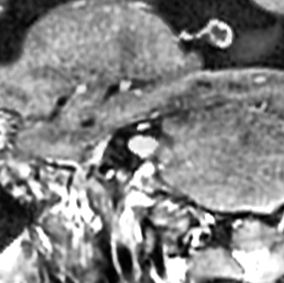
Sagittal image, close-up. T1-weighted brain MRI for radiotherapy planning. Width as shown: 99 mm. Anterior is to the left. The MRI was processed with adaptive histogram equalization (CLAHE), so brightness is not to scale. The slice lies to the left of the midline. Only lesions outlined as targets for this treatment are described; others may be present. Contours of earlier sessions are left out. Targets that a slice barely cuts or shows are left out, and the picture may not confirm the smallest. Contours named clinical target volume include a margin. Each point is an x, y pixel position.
- A tumor in the region of the left internal auditory canal and cerebellopontine angle measures 10 x 7 mm; position: (141, 145).